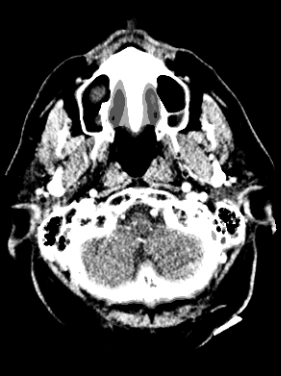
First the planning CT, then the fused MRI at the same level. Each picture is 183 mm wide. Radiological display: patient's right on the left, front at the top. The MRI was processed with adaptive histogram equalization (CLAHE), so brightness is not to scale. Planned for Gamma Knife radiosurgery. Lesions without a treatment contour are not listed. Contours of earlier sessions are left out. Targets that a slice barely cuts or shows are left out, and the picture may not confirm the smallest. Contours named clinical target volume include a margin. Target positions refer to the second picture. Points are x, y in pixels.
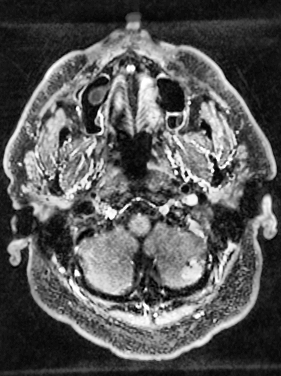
There is a metastasis in the left cerebellar hemisphere, 16 x 14 mm, at (191, 271).